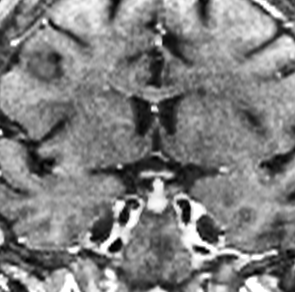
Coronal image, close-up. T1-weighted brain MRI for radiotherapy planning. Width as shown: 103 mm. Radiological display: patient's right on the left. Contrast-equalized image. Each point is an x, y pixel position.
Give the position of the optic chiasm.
(148, 173)